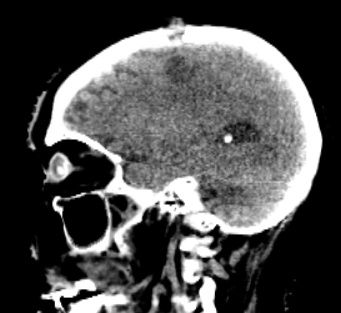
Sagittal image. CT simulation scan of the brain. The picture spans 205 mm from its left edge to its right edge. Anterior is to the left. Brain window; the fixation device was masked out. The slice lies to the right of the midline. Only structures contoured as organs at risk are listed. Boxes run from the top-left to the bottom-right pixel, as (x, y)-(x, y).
Findings: Right optic nerve: box (74, 164)-(83, 171). Position of the right eye: box (49, 154)-(73, 181). Right lens: box (54, 161)-(66, 168).